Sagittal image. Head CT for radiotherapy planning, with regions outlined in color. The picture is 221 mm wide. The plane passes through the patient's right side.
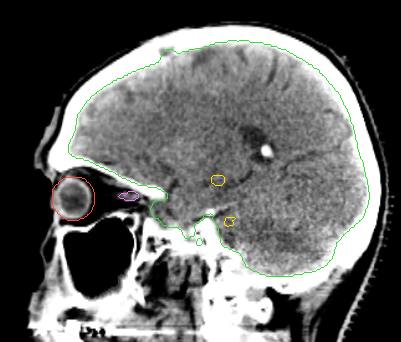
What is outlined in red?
The right eye.
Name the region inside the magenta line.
The right optic nerve.
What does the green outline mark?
The brain.
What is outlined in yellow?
The brainstem.